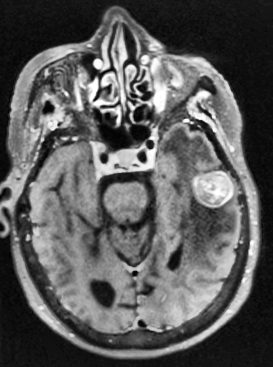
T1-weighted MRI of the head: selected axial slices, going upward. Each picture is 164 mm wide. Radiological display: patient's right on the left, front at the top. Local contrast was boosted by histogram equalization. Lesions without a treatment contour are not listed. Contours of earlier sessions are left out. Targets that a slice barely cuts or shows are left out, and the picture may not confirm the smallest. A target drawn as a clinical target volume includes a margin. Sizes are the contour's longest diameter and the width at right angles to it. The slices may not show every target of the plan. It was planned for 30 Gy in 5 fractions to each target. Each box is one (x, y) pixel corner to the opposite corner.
A metastasis in the left temporal lobe measures 27 x 23 mm; position: box (193, 171) to (234, 207).
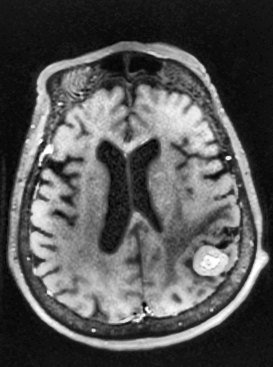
A metastasis in the left parietal lobe measures 22 x 19 mm; position: box (193, 246) to (229, 276).
- Two targets were outlined, 9.9 mL in all.
- The largest is the metastasis in the left temporal lobe, 6.1 mL.